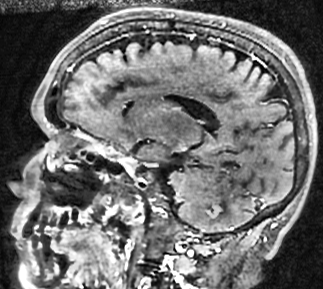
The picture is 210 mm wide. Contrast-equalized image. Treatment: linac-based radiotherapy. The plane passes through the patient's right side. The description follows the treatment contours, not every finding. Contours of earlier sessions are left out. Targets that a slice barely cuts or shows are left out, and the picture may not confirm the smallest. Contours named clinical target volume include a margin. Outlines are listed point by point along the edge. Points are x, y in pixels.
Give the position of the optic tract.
outline 156,139 161,144 155,143
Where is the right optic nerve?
outline 111,145 113,145 114,148 113,149 109,149 108,146 110,146
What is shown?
Planning MRI of the brain, T1, sagittal image.
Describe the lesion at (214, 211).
In the right cerebellar hemisphere, a metastasis of 10 x 9 mm.